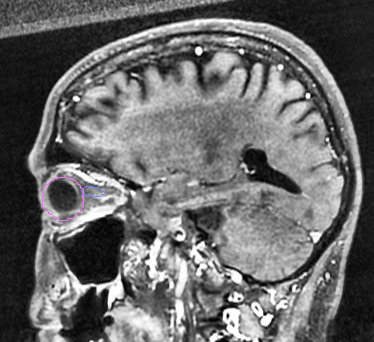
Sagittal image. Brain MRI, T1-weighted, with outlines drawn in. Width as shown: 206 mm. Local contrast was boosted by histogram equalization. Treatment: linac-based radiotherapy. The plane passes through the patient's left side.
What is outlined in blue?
The left optic nerve.
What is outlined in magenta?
The left eye.